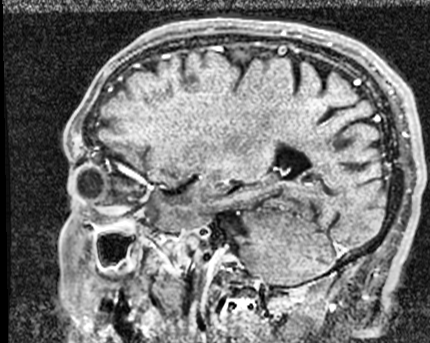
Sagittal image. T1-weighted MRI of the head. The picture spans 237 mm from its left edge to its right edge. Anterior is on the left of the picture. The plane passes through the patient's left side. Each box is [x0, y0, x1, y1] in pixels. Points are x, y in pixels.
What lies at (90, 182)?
The left eye.
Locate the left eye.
box [70, 163, 110, 203]
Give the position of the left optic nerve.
box [118, 187, 133, 192]